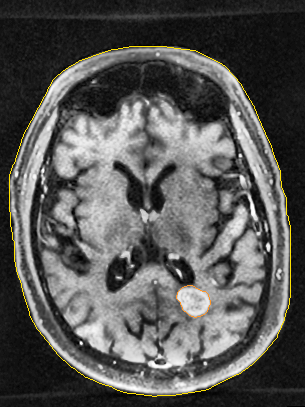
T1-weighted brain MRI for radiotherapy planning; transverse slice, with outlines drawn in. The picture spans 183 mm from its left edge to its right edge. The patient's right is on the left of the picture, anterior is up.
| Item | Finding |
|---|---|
| Orange | the gross tumor volume (GTV) of a metastasis in the left parietal lobe |
| Yellow | the external contour of the head |